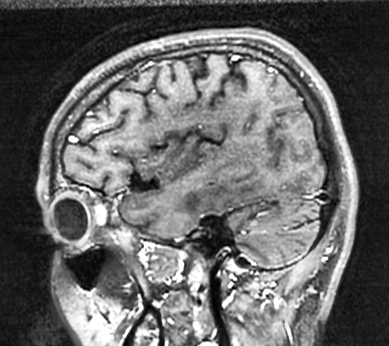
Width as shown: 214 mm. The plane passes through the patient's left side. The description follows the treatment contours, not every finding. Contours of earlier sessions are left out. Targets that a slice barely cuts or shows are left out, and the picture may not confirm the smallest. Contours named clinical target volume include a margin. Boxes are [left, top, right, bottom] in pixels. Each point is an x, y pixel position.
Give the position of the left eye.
box [48, 196, 93, 240]
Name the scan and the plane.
Brain MRI, T1-weighted, sagittal image.
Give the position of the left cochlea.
box [201, 230, 208, 236]
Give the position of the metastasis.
A metastasis in the left cerebellar hemisphere measures 4 mm; position: box [250, 223, 257, 229].